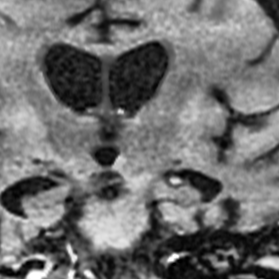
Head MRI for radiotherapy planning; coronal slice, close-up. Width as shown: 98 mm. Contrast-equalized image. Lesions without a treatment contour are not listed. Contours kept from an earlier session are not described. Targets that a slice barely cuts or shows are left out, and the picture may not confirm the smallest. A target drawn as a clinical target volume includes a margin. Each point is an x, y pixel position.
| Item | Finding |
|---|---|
| Target | tumor on the left, 5 mm, (121, 160) |